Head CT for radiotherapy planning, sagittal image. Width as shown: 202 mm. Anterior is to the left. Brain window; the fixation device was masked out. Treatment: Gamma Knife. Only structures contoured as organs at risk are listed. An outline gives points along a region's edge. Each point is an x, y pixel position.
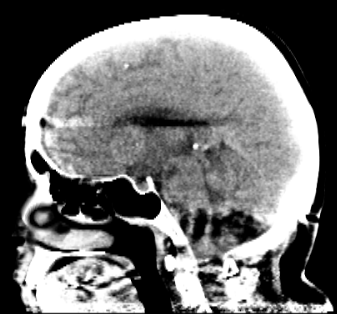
The optic chiasm is at outline 137,171 142,171 142,173 138,176 134,176. Brainstem: outline 188,161 207,161 211,166 203,171 203,178 211,203 214,245 198,244 192,221 180,216 166,195 165,183 173,171 169,163.